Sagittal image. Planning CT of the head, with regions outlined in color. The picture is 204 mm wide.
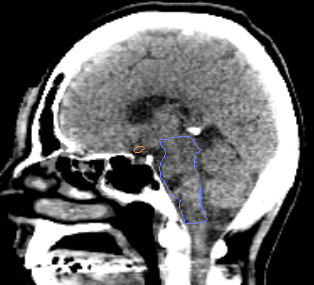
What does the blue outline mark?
The brainstem.
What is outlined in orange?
The optic chiasm.